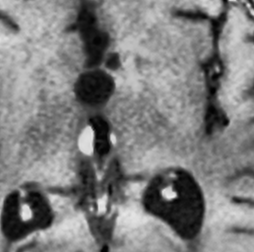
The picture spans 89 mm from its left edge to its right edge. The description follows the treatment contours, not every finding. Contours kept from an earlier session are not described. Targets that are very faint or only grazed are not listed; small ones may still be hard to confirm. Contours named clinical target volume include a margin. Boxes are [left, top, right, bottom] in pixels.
Planning MRI of the brain, transverse image, close-up. A tumor in or next to the ventricles, 10 x 6 mm: box [78, 124, 94, 153]. A tumor on the left measures 5 mm; position: box [110, 130, 118, 144].